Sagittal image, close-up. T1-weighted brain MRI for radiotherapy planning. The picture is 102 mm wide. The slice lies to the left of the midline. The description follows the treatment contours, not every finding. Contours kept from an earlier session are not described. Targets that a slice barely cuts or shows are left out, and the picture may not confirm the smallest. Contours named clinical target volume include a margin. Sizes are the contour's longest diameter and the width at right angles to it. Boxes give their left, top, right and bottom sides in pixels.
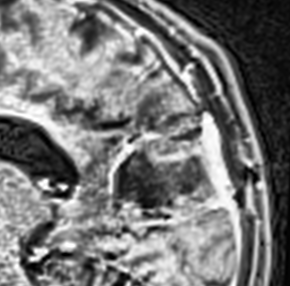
There is a clinical target volume around a surgical cavity in the left parieto-occipital region, 48 x 45 mm, at box left=105, top=116, right=238, bottom=222.